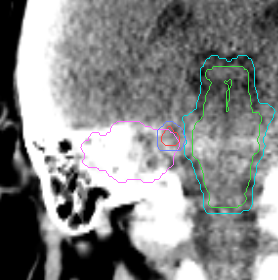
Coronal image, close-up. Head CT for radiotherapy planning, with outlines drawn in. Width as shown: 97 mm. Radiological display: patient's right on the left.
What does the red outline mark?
The gross tumor volume (GTV) of a metastasis in the right cerebellar hemisphere.
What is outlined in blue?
The planning target volume (PTV).
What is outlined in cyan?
The planning risk volume of the brainstem, which adds a margin to it.
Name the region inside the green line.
The brainstem.
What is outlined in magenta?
The planning target volume (PTV) from an earlier plan.